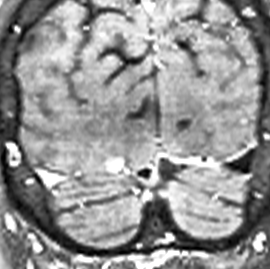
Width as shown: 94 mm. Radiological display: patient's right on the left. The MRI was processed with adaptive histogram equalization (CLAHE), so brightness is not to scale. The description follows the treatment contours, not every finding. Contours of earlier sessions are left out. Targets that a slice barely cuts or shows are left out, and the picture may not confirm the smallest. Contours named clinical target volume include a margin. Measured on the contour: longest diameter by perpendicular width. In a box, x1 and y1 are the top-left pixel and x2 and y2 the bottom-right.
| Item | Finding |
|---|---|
| Study | T1-weighted MRI of the head, coronal image, close-up |
| Target | metastasis in the right occipital lobe, 7 mm, box x1=108 y1=159 x2=124 y2=176 |